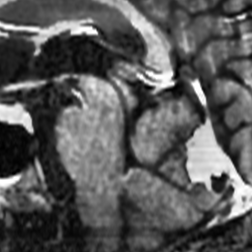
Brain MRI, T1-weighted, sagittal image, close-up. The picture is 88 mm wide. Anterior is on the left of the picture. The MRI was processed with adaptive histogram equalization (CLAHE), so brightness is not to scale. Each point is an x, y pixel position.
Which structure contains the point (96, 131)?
The brainstem.
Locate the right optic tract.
(38, 81)
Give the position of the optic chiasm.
(18, 86)